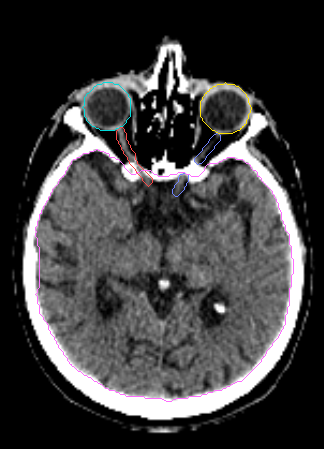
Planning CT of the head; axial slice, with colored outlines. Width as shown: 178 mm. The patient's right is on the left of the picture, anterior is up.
{"blue": "the left optic nerve", "red": "the right optic nerve", "yellow": "the left eye", "cyan": "the right eye", "magenta": "the brain"}